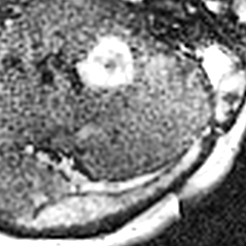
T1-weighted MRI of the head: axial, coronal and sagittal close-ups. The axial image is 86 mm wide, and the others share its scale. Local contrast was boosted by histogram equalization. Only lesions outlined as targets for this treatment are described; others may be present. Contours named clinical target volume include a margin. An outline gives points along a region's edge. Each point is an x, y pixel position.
Axial: 5 mm across and 5 mm from front to back, outline (82, 125) (91, 126) (91, 135) (87, 139) (77, 139) (76, 131).
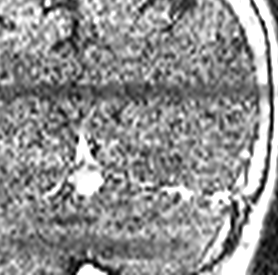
Coronal: 6 mm wide and 5 mm high, outline (101, 211) (114, 213) (106, 227) (95, 224).
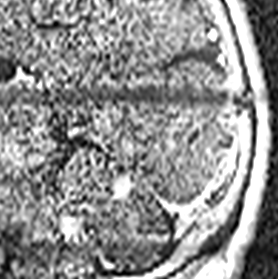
Sagittal: 5 mm from front to back and 5 mm high, outline (128, 216) (140, 218) (138, 231) (126, 228).
{"target": "metastasis, 6 x 5 x 5 mm, 0.07 mL"}